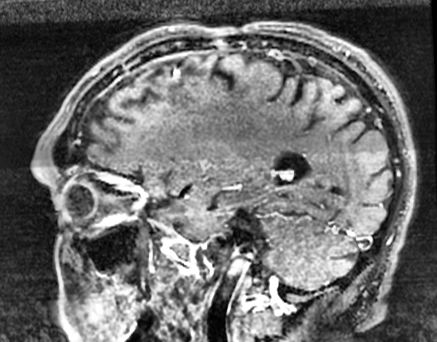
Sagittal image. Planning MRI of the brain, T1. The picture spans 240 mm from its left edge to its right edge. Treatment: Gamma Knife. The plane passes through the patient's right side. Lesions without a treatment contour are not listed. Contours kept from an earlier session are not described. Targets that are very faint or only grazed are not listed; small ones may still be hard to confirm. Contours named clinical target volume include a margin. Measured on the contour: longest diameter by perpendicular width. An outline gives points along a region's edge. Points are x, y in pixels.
- A metastasis in the right frontal lobe measures 6 x 4 mm; position: outline 175,65 181,70 179,76 174,76.